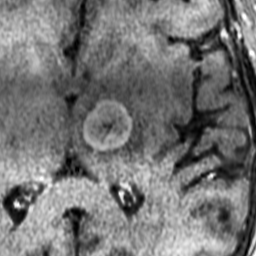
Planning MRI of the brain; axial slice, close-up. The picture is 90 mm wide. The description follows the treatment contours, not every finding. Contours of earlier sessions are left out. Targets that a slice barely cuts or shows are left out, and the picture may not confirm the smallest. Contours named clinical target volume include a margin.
A metastasis in the left thalamus measures 18 x 17 mm.